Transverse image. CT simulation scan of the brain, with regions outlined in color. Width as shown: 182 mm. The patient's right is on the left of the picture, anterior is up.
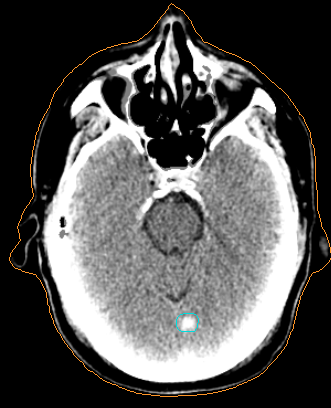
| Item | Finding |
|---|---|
| Cyan | the gross tumor volume (GTV) of a metastasis in the left occipital lobe |
| Orange | the external contour of the head |